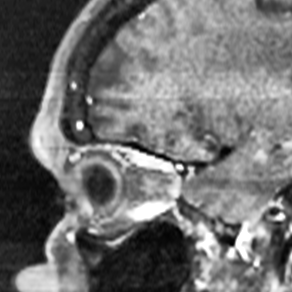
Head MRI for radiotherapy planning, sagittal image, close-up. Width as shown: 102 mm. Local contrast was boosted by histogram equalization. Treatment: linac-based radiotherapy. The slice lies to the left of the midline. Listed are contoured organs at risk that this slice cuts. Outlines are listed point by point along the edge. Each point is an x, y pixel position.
Findings: Left optic nerve: outline 139,173 145,173 153,179 154,181 151,183 153,185 157,185 159,187 159,190 158,191 140,191 138,190 134,184 133,179. Position of the left eye: outline 90,158 112,158 128,178 124,199 107,212 88,208 75,193 78,170.